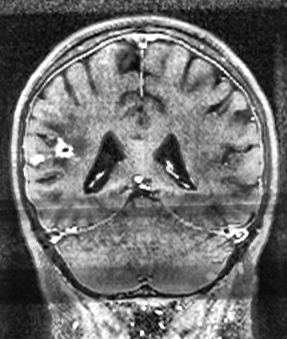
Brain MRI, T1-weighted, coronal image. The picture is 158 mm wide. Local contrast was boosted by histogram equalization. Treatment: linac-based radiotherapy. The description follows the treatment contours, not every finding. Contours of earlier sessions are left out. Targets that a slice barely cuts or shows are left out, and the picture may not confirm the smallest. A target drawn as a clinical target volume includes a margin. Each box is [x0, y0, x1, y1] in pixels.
Findings: There is a metastasis in the right temporal lobe, 28 x 14 mm, at box [30, 138, 80, 165]. A metastasis in the left cerebellar hemisphere measures 6 mm; position: box [207, 272, 217, 281].
Impression: 2 targets described on this slice.